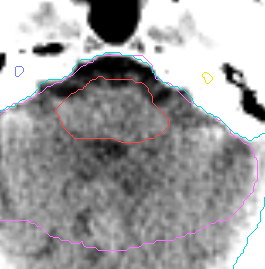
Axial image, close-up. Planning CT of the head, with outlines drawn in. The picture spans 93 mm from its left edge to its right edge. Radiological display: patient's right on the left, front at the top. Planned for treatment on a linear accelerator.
{"yellow": "the left cochlea", "red": "the brainstem", "blue": "the right cochlea", "magenta": "the posterior fossa", "cyan": "the brain"}